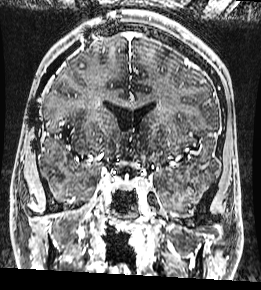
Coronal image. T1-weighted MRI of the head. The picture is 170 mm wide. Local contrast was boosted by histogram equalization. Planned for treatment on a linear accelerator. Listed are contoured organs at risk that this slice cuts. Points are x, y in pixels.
Findings: Optic chiasm: (131, 164).